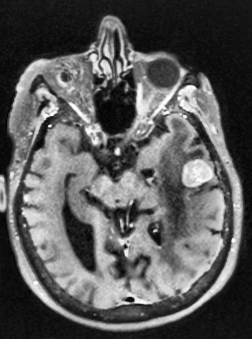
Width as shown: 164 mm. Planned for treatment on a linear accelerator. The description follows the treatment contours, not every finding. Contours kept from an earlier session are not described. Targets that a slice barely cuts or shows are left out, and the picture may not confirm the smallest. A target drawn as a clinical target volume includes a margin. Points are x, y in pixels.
Transverse image. Planning MRI of the brain, T1. A metastasis in the left temporal lobe, 21 x 17 mm: (198, 172).